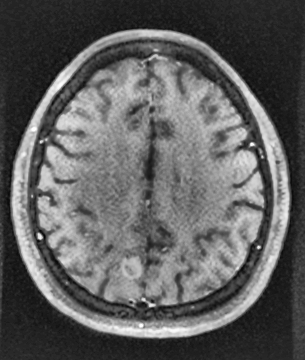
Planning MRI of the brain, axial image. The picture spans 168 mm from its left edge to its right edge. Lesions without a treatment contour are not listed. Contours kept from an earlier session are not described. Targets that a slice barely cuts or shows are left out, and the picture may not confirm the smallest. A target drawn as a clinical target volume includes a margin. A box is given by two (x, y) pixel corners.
There is a metastasis on the right, 13 x 12 mm, at box (121, 257)-(142, 281).